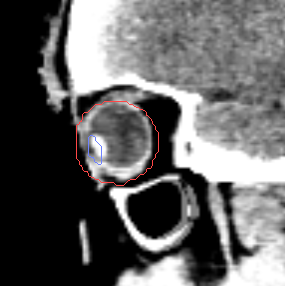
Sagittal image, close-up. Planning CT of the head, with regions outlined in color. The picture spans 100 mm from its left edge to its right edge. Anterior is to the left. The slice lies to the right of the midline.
- Blue: the right lens.
- Red: the right eye.